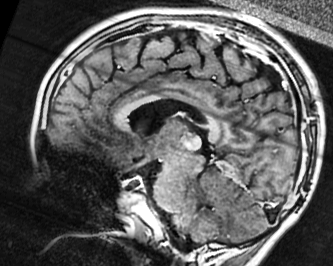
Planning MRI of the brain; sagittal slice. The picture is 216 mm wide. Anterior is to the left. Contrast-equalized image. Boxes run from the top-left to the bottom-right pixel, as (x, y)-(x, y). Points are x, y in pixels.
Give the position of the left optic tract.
box (141, 153)-(159, 164)
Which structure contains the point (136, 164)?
The optic chiasm.
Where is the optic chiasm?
box (131, 163)-(142, 168)